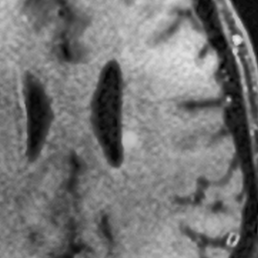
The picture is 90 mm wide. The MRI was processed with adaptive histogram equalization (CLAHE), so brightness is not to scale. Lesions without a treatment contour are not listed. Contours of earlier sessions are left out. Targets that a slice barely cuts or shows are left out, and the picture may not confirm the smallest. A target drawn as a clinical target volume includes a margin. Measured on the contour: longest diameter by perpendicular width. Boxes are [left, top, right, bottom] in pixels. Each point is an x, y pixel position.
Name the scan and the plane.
Axial image, close-up. T1-weighted MRI of the head.
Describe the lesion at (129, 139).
A metastasis on the left measures 5 mm.